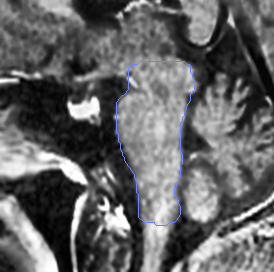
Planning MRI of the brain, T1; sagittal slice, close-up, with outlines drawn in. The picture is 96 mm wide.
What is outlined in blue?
The brainstem.